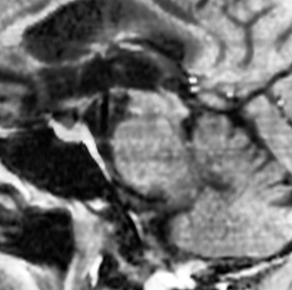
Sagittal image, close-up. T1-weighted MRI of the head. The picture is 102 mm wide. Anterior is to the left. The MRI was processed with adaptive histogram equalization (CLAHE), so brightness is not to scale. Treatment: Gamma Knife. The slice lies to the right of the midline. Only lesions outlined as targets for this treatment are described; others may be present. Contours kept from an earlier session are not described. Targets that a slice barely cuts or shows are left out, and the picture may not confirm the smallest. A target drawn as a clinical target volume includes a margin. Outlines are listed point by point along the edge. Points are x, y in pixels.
A metastasis in the brainstem measures 6 x 4 mm; position: outline 159,119 167,119 171,132 160,130 157,126.